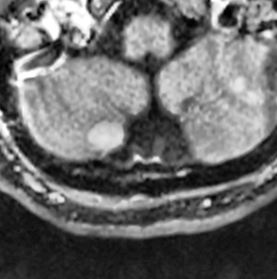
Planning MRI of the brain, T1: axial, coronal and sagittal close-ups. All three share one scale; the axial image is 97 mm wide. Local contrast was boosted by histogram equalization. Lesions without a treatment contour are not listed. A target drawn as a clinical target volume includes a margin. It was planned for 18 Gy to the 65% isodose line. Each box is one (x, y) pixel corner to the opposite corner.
Axial: 13 mm across and 10 mm from front to back, box (89, 121) to (125, 149).
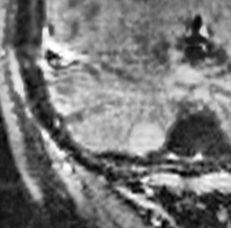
Coronal: 13 mm wide and 10 mm high.
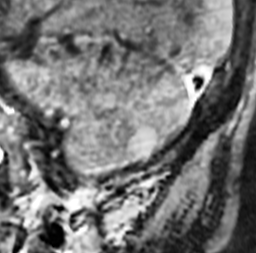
Sagittal: 11 mm from front to back and 10 mm high, box (127, 130) to (157, 158).
The metastasis in the right cerebellar hemisphere measures 13 mm from side to side, 11 mm from front to back and 10 mm in height, with a volume of 0.62 mL.